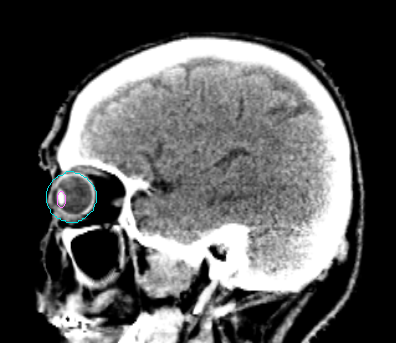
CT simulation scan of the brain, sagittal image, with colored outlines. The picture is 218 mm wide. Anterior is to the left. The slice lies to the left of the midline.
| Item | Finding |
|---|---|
| Magenta | the left lens |
| Cyan | the left eye |